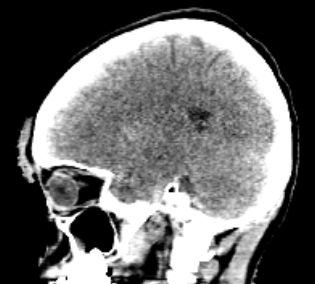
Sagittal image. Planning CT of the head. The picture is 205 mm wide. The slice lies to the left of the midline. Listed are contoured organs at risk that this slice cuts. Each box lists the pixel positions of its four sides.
- Left eye: box left=43, top=174, right=82, bottom=212.
- Position of the left optic nerve: box left=85, top=186, right=93, bottom=192.